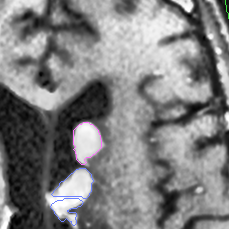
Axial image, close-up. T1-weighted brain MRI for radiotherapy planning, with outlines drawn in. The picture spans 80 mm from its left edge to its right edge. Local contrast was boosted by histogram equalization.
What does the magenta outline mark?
The gross tumor volume (GTV) of a tumor in or next to the ventricles.
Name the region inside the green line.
The external contour of the head.
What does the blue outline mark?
The gross tumor volume (GTV) of a tumor in or next to the ventricles.